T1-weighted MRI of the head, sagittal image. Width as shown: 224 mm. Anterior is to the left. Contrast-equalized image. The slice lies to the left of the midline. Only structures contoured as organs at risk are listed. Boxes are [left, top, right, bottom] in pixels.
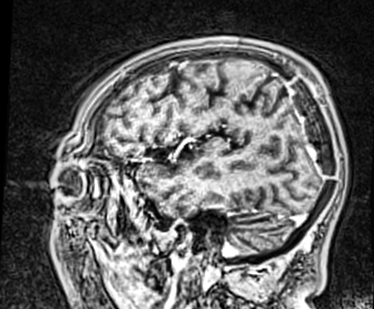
- Left eye: box [53, 163, 89, 200].